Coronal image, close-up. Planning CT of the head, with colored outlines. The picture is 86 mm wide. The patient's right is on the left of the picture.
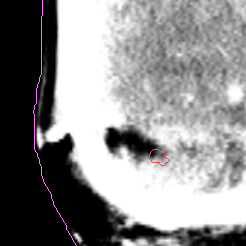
- Red: the gross tumor volume (GTV) of a metastasis in the right cerebellar hemisphere.
- Magenta: the external contour of the head.